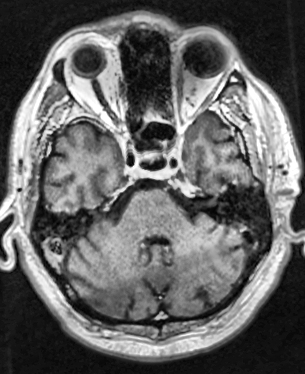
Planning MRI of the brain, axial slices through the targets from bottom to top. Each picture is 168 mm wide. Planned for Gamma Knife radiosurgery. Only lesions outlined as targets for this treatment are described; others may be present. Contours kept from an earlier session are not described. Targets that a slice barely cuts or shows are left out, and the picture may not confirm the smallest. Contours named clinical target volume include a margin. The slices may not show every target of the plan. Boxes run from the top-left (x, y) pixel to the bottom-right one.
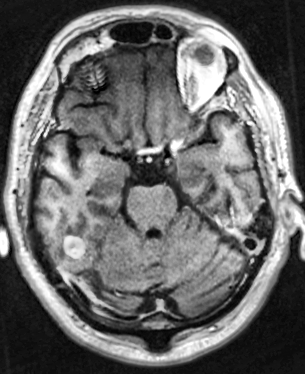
In the right deep temporal lobe, a metastasis of 14 x 11 mm.
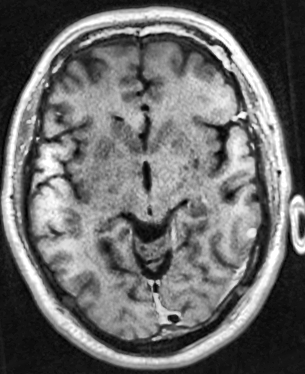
There is a metastasis in the left posterior temporal lobe, 7 x 6 mm.
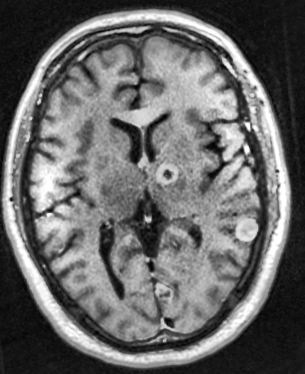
A metastasis of 14 x 12 mm lies in the left posterior temporal lobe.
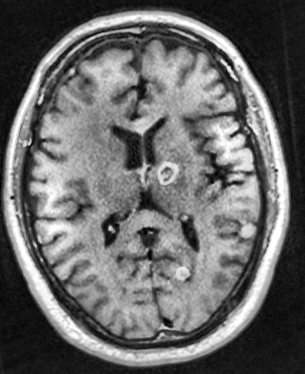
There is a metastasis in the left occipital lobe, 9 mm, at box (175, 266) to (190, 281). There is a metastasis in the left posterior temporal lobe, 9 x 8 mm, at box (241, 221) to (255, 237).
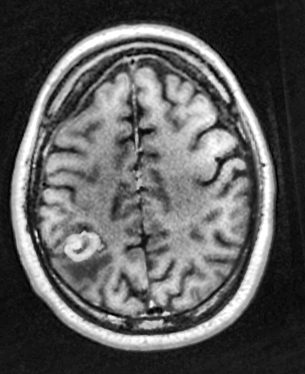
A metastasis in the right posterior parietal lobe measures 21 x 16 mm; position: box (65, 232) to (101, 261).
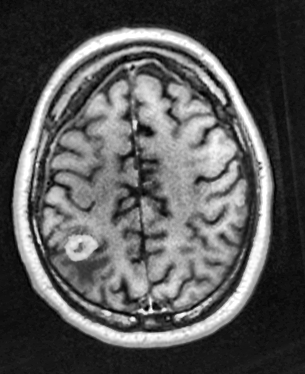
There is a metastasis in the right posterior parietal lobe, 18 x 14 mm. A metastasis of 7 x 6 mm lies in the left supramarginal gyrus.
Findings: Largest target on these slices: metastasis in the right posterior parietal lobe, 3.0 mL.